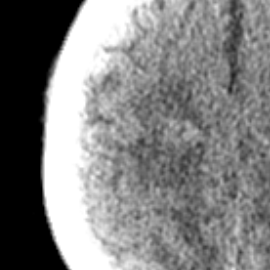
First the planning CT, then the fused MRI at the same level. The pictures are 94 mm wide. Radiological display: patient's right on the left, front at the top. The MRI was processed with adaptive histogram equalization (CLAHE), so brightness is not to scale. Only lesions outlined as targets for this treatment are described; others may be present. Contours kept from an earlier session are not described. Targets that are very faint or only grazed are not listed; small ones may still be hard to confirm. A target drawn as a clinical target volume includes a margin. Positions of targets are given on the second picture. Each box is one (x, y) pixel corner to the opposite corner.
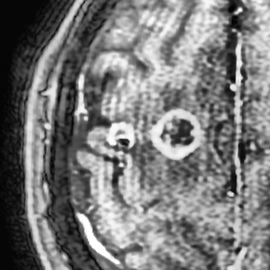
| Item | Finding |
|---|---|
| Target 1 | metastasis in the right frontal lobe, 10 mm, box (107, 122) to (134, 148) |
| Target 2 | metastasis in the right frontal lobe, 18 mm, box (152, 111) to (201, 158) |